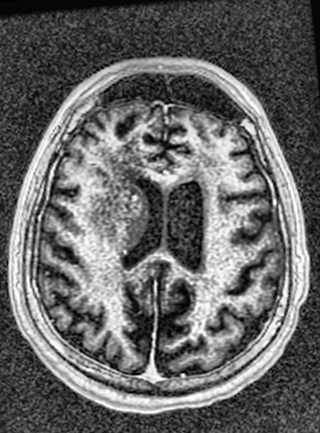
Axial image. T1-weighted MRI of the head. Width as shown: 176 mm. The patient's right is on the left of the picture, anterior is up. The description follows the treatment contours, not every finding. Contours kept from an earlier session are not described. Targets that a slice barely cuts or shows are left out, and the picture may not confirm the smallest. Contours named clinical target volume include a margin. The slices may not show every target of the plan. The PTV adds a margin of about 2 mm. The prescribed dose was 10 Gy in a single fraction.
There is a clinical target volume on the right, 70 x 36 mm.
The plan has a single target. The clinical target volume on the right measures 41 mm from side to side, 74 mm from front to back and 48 mm in height, with a volume of 59.1 mL.